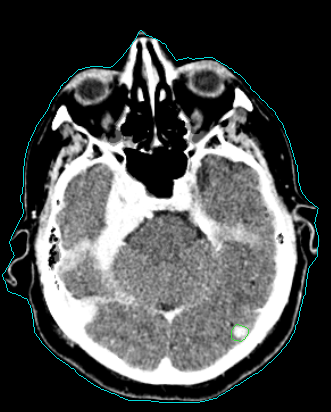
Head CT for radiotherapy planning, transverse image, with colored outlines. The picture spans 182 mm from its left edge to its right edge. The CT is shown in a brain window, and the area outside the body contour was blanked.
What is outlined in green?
The gross tumor volume (GTV) of a metastasis on the left.
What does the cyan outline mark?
The external contour of the head.